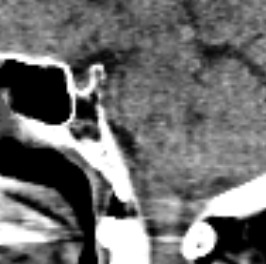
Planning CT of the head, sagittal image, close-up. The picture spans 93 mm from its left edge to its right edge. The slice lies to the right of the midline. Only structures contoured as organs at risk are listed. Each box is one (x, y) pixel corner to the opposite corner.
- Position of the right optic nerve: box (61, 53) to (83, 62).
- The optic chiasm is at box (73, 45) to (106, 56).
- Brainstem: box (121, 33) to (203, 202).